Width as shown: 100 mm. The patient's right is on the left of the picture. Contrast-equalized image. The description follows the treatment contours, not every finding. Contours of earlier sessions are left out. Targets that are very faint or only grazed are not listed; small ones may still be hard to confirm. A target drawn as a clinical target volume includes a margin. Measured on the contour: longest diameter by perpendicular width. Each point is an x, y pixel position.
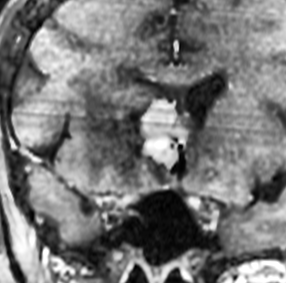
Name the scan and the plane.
Planning MRI of the brain, T1, coronal image, close-up.
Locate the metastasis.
A metastasis in or next to the ventricles, 25 x 16 mm: (164, 136).
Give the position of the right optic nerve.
(124, 199)
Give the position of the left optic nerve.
(197, 198)